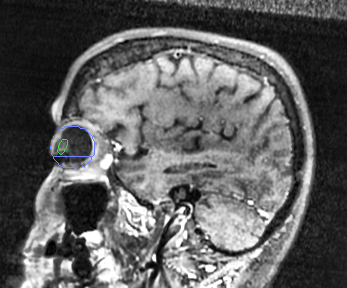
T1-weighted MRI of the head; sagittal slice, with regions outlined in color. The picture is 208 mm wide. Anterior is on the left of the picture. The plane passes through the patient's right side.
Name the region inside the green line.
The right lens.
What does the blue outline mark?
The right eye.